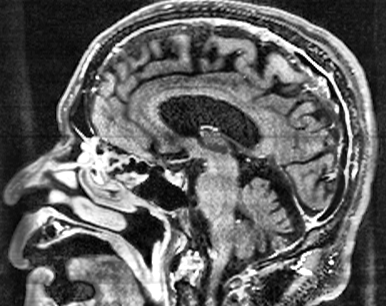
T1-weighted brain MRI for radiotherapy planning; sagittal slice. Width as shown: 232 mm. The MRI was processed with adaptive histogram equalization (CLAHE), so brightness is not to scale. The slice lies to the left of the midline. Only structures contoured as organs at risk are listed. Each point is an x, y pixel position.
{"optic chiasm": "(170, 163)", "left optic tract": "(188, 158)", "brainstem": "(217, 185)"}